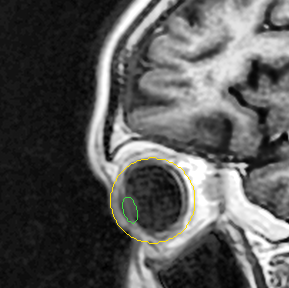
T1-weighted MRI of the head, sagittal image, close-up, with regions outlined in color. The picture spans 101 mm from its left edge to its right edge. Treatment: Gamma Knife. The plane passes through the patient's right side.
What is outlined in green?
The right lens.
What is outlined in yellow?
The right eye.